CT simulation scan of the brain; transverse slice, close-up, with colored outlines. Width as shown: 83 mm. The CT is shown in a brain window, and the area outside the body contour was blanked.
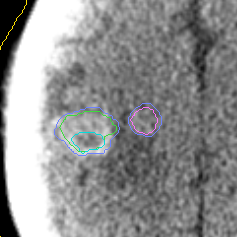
- Magenta: the gross tumor volume (GTV) of a metastasis in the right frontal lobe.
- Green: the gross tumor volume (GTV) of a metastasis in the right frontal lobe.
- Blue: the combined planning target volume of several targets.
- Cyan: a hemorrhage in the postcentral gyrus.
- Yellow: the external contour of the head.